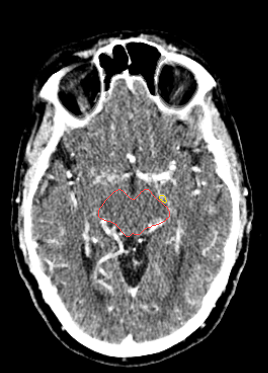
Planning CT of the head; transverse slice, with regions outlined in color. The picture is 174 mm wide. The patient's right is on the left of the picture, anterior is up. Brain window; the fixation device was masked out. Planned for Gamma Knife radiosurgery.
{"red": "the brainstem", "yellow": "the left optic tract"}